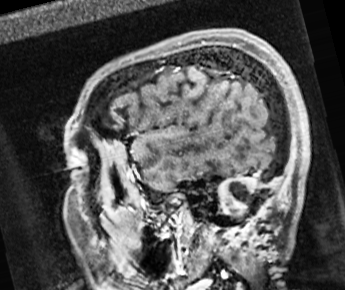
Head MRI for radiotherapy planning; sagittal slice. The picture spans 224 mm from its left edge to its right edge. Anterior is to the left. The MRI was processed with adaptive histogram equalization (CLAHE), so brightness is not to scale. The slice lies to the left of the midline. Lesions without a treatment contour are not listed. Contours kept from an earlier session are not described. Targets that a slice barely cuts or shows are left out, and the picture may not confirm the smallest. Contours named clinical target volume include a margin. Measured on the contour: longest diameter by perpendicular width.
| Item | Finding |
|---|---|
| Target | surgical cavity in the left cerebellar hemisphere, 38 x 30 mm |